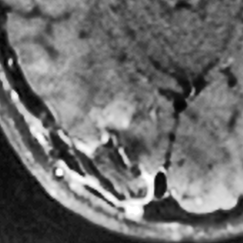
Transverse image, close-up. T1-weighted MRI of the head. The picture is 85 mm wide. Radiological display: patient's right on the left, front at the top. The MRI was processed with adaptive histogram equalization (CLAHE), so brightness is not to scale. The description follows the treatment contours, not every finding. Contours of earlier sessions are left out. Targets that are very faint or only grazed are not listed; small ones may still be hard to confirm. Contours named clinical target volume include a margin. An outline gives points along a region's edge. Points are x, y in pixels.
A resection cavity on the right measures 36 x 25 mm; position: outline 121,92 137,108 132,147 144,174 131,194 107,189 72,146 96,99.